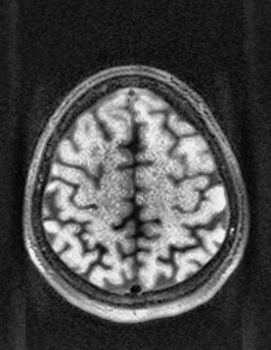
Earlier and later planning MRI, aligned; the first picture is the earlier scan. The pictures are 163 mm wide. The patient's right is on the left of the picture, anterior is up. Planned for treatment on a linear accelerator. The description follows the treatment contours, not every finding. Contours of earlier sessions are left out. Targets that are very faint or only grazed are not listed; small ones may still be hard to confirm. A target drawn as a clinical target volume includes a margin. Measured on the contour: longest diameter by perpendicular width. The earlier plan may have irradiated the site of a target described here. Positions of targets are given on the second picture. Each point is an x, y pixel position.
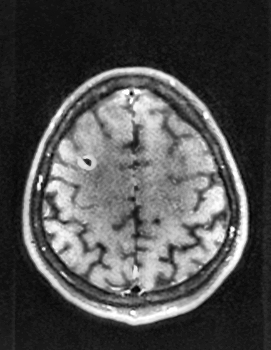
Findings: New target on the later scan: a metastasis in the right frontal lobe, 12 x 10 mm, position (87, 164). The earlier plan had no target at this site.